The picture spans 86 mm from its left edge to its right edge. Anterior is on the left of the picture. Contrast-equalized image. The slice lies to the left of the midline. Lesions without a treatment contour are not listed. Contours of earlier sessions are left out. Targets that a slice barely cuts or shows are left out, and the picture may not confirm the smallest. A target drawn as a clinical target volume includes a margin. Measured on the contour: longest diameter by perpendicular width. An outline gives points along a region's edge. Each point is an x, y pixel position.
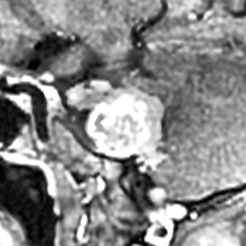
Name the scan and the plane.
Planning MRI of the brain, T1; sagittal slice, close-up.
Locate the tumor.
A tumor on the left measures 44 x 28 mm; position: outline (92, 82) (144, 93) (156, 100) (154, 143) (164, 154) (156, 173) (135, 165) (131, 156) (110, 159) (90, 147) (82, 133) (87, 115) (66, 108) (62, 92) (66, 85).